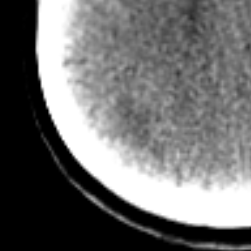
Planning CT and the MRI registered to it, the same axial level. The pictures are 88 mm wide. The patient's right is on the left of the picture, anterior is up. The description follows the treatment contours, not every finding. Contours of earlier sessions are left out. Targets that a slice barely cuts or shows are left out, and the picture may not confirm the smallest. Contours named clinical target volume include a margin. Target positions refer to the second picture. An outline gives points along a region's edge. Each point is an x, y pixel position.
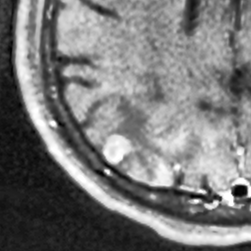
- There is a metastasis in the right parietal lobe, 12 x 11 mm, at outline (110, 132) (121, 132) (127, 135) (135, 146) (126, 164) (115, 164) (109, 161) (101, 147) (101, 141).